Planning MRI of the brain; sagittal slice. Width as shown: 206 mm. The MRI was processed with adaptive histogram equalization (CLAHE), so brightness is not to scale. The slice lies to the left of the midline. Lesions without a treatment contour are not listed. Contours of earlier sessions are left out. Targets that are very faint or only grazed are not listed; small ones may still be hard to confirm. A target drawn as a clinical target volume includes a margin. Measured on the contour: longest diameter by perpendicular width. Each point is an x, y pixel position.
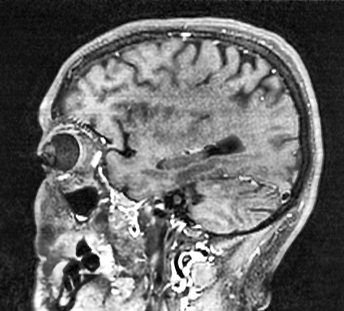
- There is a metastasis on the left, 2 mm, at (222, 175).
- Left lens: (50, 149).
- The left eye is at (60, 151).